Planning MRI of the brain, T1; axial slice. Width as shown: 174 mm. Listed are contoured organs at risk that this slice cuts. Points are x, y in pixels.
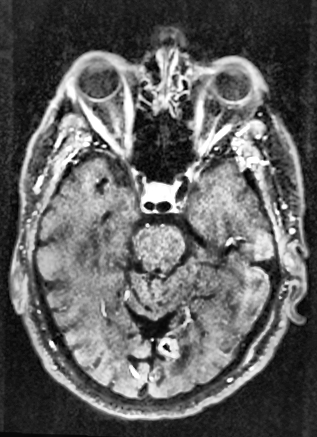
{"right lens": "(98, 62)", "left eye": "(226, 76)", "right eye": "(105, 76)", "brainstem": "(155, 245)", "left lens": "(231, 65)"}